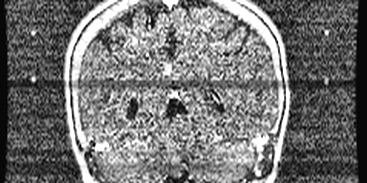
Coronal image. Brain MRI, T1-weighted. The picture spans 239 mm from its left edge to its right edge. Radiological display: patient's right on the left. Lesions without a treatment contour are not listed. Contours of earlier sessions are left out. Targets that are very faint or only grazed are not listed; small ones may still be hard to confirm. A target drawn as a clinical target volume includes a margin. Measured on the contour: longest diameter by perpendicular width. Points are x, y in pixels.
There is a metastasis on the right, 6 x 4 mm, at (134, 38). There is a metastasis, 10 x 8 mm, at (167, 68).